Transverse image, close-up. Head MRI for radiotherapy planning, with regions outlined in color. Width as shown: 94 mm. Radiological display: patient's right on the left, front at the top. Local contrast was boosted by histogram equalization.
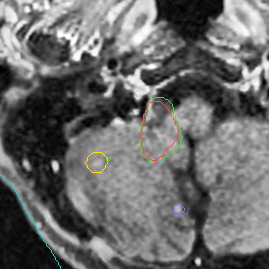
- Yellow: a prescription isodose surface of an earlier Gamma Knife session.
- Green: a prescription isodose surface of an earlier Gamma Knife session.
- Red: the contour of a resection cavity in the right posterior fossa, treated in an earlier session.
- Blue: the gross tumor volume (GTV) of a metastasis in the cerebellum.
- Cyan: the external contour of the head.